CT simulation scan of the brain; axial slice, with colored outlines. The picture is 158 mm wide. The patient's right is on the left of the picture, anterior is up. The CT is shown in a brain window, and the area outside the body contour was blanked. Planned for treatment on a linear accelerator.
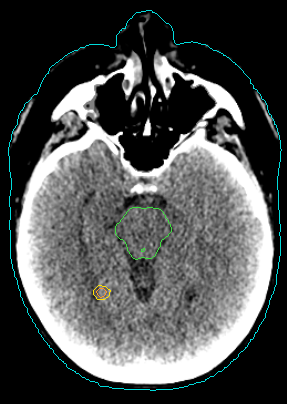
- Orange: the gross tumor volume (GTV) of a metastasis in the right temporal lobe.
- Yellow: the planning target volume (PTV).
- Cyan: the external contour of the head.
- Green: the brainstem.